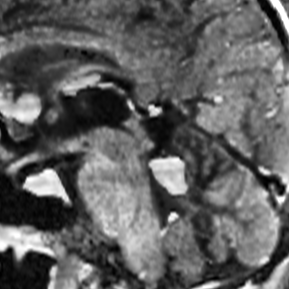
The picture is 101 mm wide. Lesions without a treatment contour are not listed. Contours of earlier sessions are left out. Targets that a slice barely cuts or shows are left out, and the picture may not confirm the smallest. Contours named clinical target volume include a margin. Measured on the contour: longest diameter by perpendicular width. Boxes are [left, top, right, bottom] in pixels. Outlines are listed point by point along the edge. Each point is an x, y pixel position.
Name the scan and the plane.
T1-weighted MRI of the head, sagittal image, close-up.
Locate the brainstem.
box [74, 136, 166, 279]
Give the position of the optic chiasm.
outline 33,150 39,150 39,155 36,156 34,159 31,159 29,162 24,162 20,165 24,157 31,153
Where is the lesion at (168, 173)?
In the left cerebellar hemisphere, a metastasis of 16 x 13 mm.